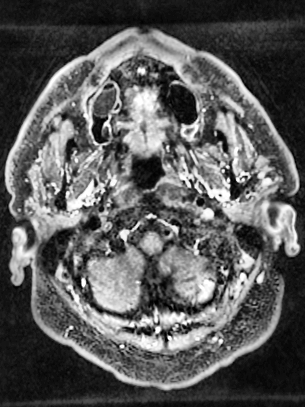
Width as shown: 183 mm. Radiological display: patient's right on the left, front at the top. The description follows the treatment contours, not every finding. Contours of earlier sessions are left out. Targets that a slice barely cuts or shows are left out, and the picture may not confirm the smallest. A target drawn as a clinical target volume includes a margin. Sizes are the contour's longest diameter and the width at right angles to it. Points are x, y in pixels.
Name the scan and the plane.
T1-weighted brain MRI for radiotherapy planning, transverse image.
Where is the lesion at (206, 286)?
A metastasis of 13 x 7 mm lies in the left cerebellar hemisphere.